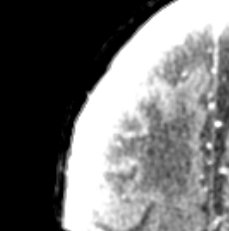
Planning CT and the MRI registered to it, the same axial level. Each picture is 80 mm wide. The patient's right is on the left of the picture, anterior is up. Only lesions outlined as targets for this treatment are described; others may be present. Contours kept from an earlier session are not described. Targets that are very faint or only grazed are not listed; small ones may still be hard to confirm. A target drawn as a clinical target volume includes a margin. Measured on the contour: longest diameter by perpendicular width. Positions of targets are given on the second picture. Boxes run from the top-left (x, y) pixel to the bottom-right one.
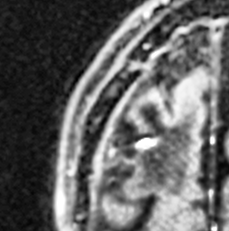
A metastasis in the right frontal lobe, 8 x 4 mm: box (135, 139) to (156, 153).